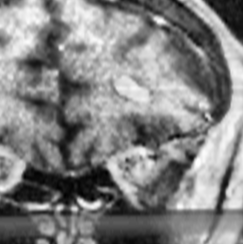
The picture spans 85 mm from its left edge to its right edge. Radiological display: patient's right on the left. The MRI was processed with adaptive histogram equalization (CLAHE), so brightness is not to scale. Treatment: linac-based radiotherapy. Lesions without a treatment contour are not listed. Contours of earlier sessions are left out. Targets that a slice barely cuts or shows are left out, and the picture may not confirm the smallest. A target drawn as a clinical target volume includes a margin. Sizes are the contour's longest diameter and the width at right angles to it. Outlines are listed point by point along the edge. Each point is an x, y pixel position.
T1-weighted MRI of the head, coronal image, close-up. A metastasis in the left frontal lobe, 15 x 7 mm: outline (121, 76) (132, 79) (139, 87) (150, 91) (152, 94) (151, 103) (149, 105) (135, 105) (130, 99) (121, 96) (115, 81). Position of the left optic nerve: outline (125, 159) (132, 159) (134, 166) (132, 171) (121, 171) (121, 162).